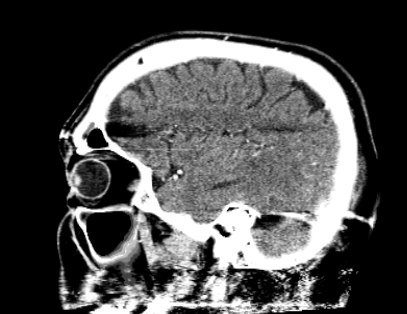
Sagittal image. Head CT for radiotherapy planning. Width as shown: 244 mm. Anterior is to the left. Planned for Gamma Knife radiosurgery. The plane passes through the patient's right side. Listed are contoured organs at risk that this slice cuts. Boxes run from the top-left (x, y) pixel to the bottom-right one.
{"right eye": "box (66, 160) to (108, 202)", "right lens": "box (75, 175) to (81, 185)"}